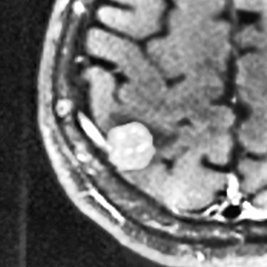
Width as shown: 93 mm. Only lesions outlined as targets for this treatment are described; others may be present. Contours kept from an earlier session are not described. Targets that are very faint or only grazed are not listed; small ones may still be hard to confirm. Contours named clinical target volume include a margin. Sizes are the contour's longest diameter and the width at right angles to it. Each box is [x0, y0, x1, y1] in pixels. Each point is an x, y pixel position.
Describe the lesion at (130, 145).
There is a metastasis in the right parietal lobe, 18 mm.
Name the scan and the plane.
Axial image, close-up. T1-weighted brain MRI for radiotherapy planning.